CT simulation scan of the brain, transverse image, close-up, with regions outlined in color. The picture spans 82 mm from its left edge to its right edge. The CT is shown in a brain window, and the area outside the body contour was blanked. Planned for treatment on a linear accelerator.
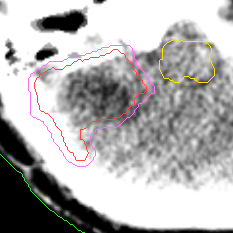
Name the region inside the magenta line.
The planning target volume (PTV).
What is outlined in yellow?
The brainstem.
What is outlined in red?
The clinical target volume around a surgical cavity in the right cerebellar hemisphere.
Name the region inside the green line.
The external contour of the head.